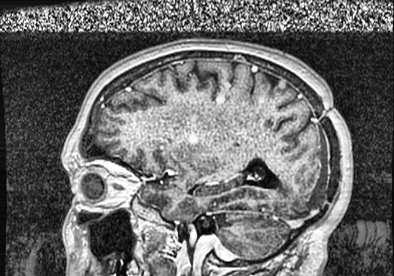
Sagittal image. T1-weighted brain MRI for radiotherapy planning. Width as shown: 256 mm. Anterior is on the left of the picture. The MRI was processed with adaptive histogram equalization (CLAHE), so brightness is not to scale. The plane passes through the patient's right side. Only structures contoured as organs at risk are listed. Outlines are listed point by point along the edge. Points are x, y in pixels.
Right optic nerve: outline (108, 183) (121, 183) (125, 189) (109, 188).